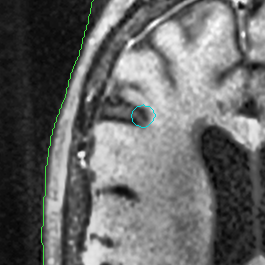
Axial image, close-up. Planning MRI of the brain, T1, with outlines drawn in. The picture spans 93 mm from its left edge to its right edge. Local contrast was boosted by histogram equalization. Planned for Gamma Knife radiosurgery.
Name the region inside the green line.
The external contour of the head.
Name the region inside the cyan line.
The prescription isodose surface of an earlier Gamma Knife session (20 Gy, 50% line).